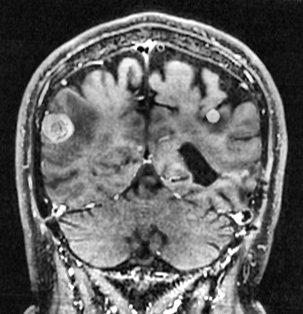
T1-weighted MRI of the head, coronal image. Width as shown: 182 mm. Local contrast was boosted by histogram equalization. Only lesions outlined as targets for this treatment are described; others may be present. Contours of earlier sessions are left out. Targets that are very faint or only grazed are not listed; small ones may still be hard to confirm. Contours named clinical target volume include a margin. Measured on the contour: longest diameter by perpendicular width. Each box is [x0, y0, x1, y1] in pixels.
There is a metastasis in the right parietal lobe, 20 x 18 mm, at box [42, 113, 75, 141]. There is a metastasis in the right occipital lobe, 3 mm, at box [138, 146, 143, 150]. There is a metastasis in the left parietal lobe, 9 x 8 mm, at box [206, 110, 221, 123].